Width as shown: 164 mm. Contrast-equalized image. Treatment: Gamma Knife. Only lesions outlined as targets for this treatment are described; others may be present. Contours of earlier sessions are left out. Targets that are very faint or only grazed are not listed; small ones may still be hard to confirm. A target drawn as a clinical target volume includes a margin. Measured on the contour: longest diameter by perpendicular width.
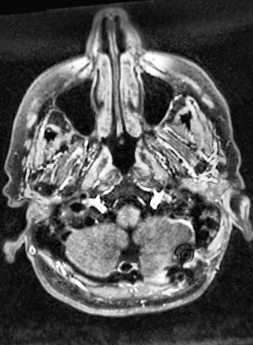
Planning MRI of the brain; axial slice. In the left cerebellar hemisphere, a resection cavity of 31 x 14 mm.